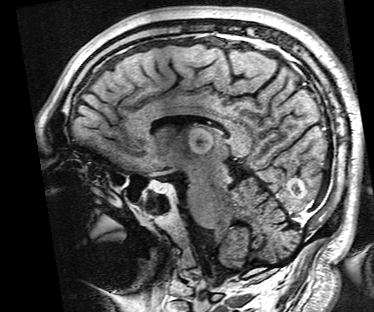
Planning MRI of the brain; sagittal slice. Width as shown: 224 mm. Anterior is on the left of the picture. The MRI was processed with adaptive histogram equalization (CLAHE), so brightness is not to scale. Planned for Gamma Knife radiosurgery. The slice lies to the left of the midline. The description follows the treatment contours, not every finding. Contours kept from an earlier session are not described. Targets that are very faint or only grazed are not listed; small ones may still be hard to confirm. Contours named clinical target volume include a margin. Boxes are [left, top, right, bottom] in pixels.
A metastasis in the left thalamus, 17 x 14 mm: box [188, 130, 214, 155]. A metastasis in the left occipital lobe, 14 x 12 mm: box [286, 180, 305, 201].